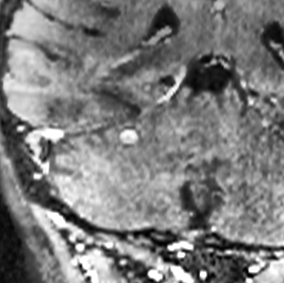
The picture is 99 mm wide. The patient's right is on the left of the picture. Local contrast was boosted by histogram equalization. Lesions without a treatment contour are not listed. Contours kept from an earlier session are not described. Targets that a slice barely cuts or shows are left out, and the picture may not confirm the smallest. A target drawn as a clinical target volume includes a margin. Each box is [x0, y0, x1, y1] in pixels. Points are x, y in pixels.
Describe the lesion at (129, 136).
A metastasis of 7 x 5 mm lies in the right cerebellar hemisphere.
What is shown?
Brain MRI, T1-weighted; coronal slice, close-up.